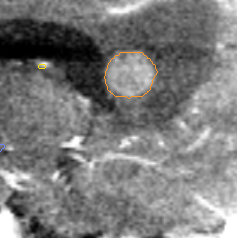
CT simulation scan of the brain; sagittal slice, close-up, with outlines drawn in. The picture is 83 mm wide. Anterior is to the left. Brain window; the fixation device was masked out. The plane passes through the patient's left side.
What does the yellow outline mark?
The gross tumor volume (GTV) of a tumor in or next to the ventricles.
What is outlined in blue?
The optic apparatus.
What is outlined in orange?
The gross tumor volume (GTV) of a tumor in or next to the ventricles.